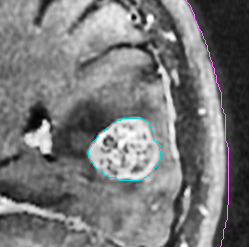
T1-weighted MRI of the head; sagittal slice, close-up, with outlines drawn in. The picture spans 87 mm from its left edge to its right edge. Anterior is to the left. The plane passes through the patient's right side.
{"cyan": "the gross tumor volume (GTV) of a metastasis in the right parieto-occipital region", "magenta": "the external contour of the head"}